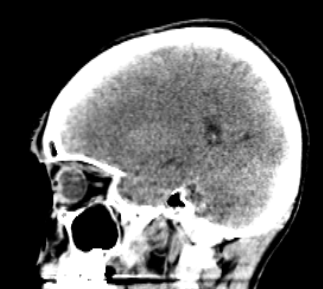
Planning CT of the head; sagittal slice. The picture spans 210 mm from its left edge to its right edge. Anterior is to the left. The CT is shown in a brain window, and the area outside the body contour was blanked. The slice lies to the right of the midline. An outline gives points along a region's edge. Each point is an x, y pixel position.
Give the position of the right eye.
outline 60,172 75,172 82,178 82,197 73,204 62,204 52,195 53,178
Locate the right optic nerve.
outline 90,184 97,184 98,187 96,189 92,189
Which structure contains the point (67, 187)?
The right eye.